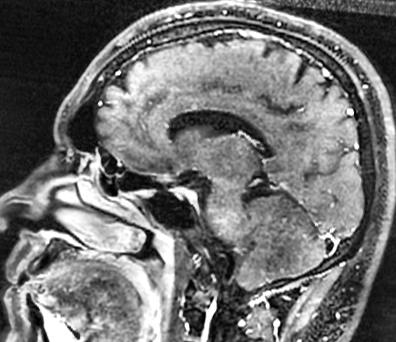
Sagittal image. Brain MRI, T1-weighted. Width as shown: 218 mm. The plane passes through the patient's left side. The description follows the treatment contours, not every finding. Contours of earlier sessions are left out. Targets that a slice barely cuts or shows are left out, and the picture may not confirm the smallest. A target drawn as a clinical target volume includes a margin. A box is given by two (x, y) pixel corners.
- A metastasis in or next to the ventricles, 5 mm: box (190, 105)-(198, 112).